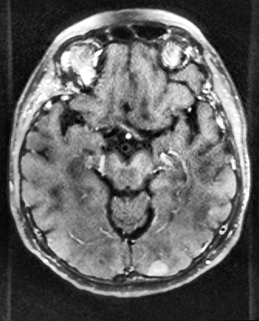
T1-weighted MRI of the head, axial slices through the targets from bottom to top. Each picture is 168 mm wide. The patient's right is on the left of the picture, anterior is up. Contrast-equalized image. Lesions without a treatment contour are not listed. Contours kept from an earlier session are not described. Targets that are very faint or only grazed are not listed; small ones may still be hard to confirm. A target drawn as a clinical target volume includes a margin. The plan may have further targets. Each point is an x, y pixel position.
A metastasis in the left temporal lobe measures 4 mm; position: (210, 213).
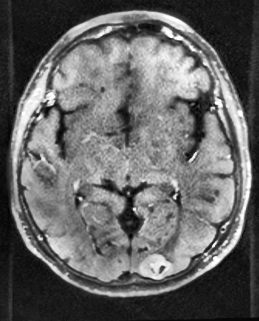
There is a metastasis in the left occipital lobe, 24 x 17 mm.
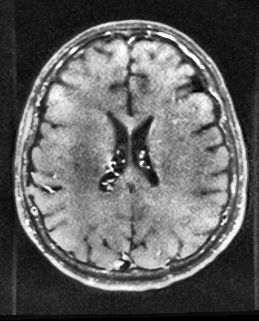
There is a metastasis in the left frontal lobe, 4 mm, at (175, 121).
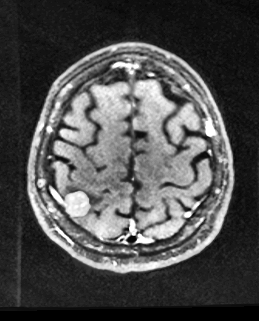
A metastasis in the right parietal lobe measures 18 mm; position: (77, 203).
{"targets": "4, 5.3 mL in all", "largest": "metastasis in the left occipital lobe, 3.3 mL"}